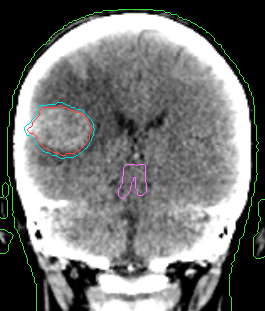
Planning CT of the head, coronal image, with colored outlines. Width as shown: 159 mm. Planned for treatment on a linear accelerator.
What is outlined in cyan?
The planning target volume (PTV).
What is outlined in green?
The external contour of the head.
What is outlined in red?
The gross tumor volume (GTV) of a metastasis on the right.
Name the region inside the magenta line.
The brainstem.